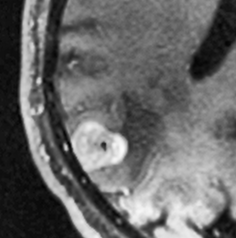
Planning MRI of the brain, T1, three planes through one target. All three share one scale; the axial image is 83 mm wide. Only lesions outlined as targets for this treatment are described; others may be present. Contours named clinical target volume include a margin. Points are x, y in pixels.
Axial: 20 mm across and 19 mm from front to back, (96, 147).
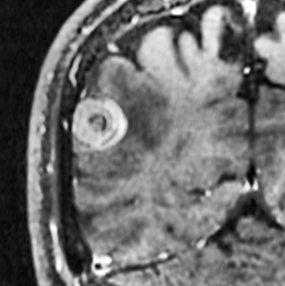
Coronal: 20 mm wide and 17 mm high, (101, 122).
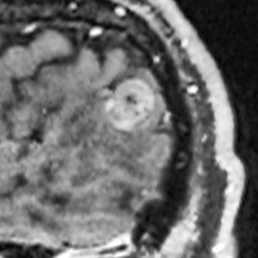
Sagittal: 18 mm from front to back and 18 mm high, (136, 98).
Target: a metastasis in the right parietal lobe, 20 x 19 x 18 mm (transverse, anteroposterior, craniocaudal), 2.9 mL.